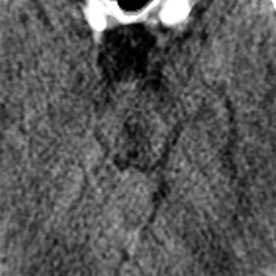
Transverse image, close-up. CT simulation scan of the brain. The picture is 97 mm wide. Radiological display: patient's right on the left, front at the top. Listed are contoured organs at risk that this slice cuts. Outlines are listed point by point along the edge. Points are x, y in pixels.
Brainstem: outline 106,86 120,86 129,93 134,114 139,103 149,102 132,102 151,88 166,88 178,104 181,120 167,141 162,160 151,171 128,167 111,155 92,118 94,99.